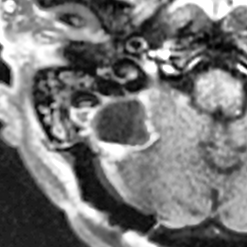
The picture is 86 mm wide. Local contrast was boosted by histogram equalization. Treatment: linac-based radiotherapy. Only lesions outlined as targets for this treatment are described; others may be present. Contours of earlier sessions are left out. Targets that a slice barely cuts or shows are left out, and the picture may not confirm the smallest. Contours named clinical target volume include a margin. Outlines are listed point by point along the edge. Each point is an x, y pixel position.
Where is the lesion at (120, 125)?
There is a clinical target volume around a surgical cavity in the right cerebellar hemisphere, 36 x 32 mm.
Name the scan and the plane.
Head MRI for radiotherapy planning; axial slice, close-up.